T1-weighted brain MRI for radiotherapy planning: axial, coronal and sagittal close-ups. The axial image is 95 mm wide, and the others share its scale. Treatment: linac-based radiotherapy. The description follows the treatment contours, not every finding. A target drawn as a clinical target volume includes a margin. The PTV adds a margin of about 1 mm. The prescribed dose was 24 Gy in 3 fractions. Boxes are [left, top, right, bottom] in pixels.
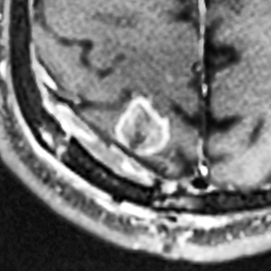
Axial: 22 mm across and 22 mm from front to back.
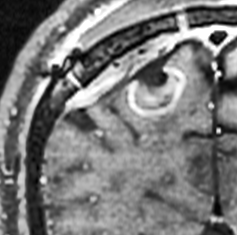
Coronal: 21 mm wide and 22 mm high, box [127, 62, 188, 125].
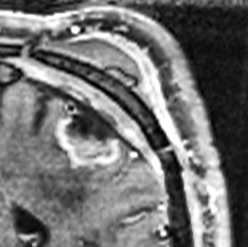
Sagittal: 24 mm from front to back and 23 mm high, box [57, 108, 124, 174].
- The metastasis in the right parietal lobe measures 22 mm from side to side, 24 mm from front to back and 23 mm in height, with a volume of 5.2 mL.